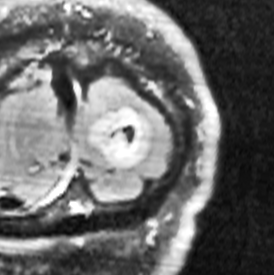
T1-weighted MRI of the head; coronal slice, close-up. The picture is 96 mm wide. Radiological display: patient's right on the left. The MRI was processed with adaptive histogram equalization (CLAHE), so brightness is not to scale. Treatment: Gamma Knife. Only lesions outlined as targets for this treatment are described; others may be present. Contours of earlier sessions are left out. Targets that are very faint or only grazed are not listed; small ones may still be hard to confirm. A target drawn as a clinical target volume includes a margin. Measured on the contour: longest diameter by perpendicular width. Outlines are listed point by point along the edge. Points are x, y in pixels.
Findings: A metastasis in the left occipital lobe measures 23 mm; position: outline (123, 106) (132, 107) (149, 123) (152, 143) (142, 158) (121, 169) (109, 165) (87, 140) (87, 131) (102, 113).
Impression: Metastasis in the left occipital lobe.